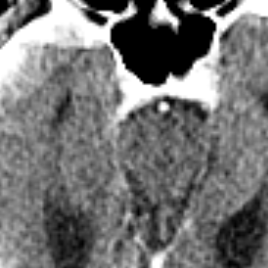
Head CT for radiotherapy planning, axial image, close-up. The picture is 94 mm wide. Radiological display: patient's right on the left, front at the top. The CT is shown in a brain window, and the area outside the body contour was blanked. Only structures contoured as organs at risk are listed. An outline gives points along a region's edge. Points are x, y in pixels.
{"brainstem": "outline 177,110 194,110 208,121 216,151 186,196 144,199 134,169 119,162 125,132 135,119"}